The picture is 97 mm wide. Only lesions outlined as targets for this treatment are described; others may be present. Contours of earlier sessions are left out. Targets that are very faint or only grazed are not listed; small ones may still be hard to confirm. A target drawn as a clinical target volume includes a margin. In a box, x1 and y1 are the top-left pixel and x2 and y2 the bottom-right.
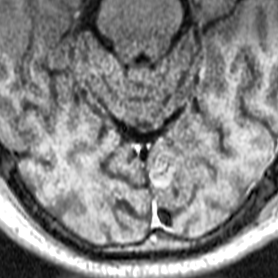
- Planning MRI of the brain; axial slice, close-up.
- There is a metastasis in the left occipital lobe, 12 x 10 mm, at box x1=147 y1=161 x2=178 y2=187.